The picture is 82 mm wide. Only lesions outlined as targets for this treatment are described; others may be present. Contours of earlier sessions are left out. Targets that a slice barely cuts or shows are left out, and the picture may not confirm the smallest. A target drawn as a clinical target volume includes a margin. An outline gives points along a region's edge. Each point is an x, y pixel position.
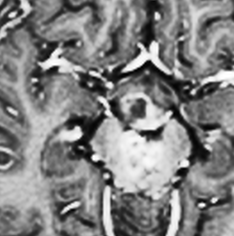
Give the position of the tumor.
A tumor measures 30 x 16 mm; position: outline 134,92 147,94 162,107 155,136 164,141 164,167 159,170 157,165 136,177 128,172 123,158 123,132 130,120 123,114 123,98.
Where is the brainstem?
outline 108,116 118,116 123,120 125,163 133,174 162,166 163,147 159,140 162,130 176,119 187,130 193,144 193,154 189,162 178,166 171,173 162,189 145,193 125,189 119,185 114,169 103,162 94,151 94,134
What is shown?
T1-weighted brain MRI for radiotherapy planning; transverse slice, close-up.
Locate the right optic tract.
outline 123,82 130,82 134,85 124,98 114,101 112,95